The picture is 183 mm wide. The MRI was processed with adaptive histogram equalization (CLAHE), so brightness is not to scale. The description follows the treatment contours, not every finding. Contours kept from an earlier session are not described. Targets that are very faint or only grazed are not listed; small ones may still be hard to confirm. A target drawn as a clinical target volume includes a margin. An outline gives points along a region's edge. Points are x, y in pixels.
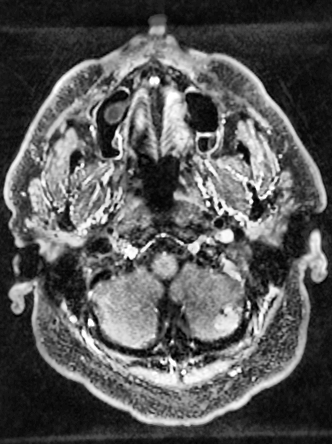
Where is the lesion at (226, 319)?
A metastasis of 17 x 14 mm lies in the left cerebellar hemisphere.
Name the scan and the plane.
T1-weighted brain MRI for radiotherapy planning; transverse slice.